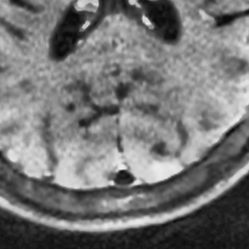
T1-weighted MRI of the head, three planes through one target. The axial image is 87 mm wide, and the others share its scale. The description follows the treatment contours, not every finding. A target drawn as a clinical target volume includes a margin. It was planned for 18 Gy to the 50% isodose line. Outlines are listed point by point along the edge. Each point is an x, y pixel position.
Axial: 13 mm across and 8 mm from front to back, outline (170, 162) (176, 162) (180, 169) (175, 176) (156, 184) (146, 182) (144, 175) (149, 167) (153, 164) (168, 164).
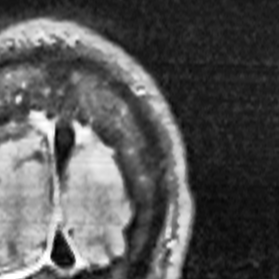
Coronal: 14 mm wide and 10 mm high, outline (89, 156) (112, 156) (113, 162) (117, 164) (116, 172) (121, 176) (118, 180) (113, 180) (110, 184) (100, 184) (91, 173) (84, 171) (82, 166).
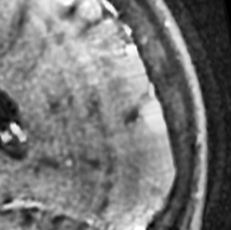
Sagittal: 8 mm from front to back and 9 mm high.
- The metastasis in the left occipital lobe measures 14 mm from side to side, 9 mm from front to back and 10 mm in height, with a volume of 0.45 mL.